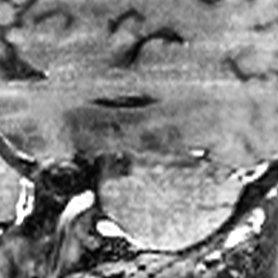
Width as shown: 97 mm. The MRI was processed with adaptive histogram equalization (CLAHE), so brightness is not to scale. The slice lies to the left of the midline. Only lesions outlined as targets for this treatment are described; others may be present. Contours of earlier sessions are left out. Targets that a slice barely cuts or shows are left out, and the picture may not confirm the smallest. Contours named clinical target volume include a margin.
- Sagittal image, close-up. T1-weighted MRI of the head.
- A metastasis of 3 mm lies in the left cerebellar hemisphere.
- There is a metastasis in the left parietal lobe, 3 mm.